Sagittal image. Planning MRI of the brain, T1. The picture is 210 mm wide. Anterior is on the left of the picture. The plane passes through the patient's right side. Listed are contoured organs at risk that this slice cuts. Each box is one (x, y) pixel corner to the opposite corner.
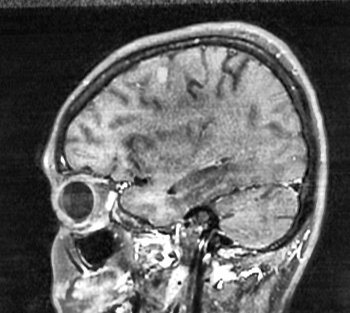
Position of the right eye: box (53, 181) to (94, 226). The right lens is at box (59, 197) to (67, 212).